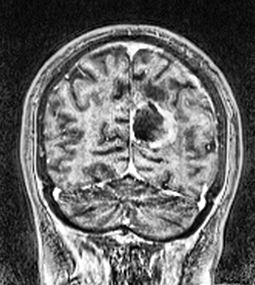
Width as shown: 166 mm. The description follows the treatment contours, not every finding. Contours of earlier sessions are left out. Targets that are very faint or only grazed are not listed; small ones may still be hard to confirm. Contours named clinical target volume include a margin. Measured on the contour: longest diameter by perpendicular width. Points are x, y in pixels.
Findings: Coronal image. T1-weighted brain MRI for radiotherapy planning. A clinical target volume around a surgical cavity in the left parieto-occipital region measures 37 x 35 mm; position: (153, 125).
Impression: Clinical target volume around a surgical cavity in the left parieto-occipital region.